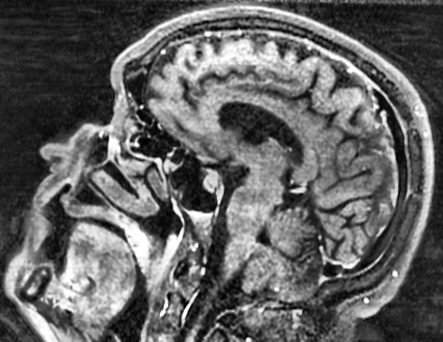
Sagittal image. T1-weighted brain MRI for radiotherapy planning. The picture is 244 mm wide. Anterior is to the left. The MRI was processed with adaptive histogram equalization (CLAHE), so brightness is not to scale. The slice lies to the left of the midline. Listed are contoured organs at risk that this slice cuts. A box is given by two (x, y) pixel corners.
Left optic nerve: box (203, 158)-(214, 165). The brainstem is at box (219, 165)-(283, 280). Left optic tract: box (229, 163)-(237, 168).